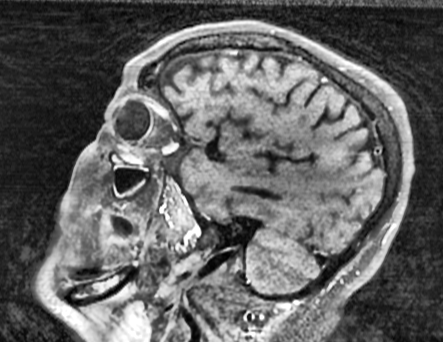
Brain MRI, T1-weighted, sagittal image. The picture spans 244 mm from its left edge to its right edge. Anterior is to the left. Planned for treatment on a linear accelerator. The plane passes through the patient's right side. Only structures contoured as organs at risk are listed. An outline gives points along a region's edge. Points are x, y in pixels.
Position of the right lens: outline 119,109 123,110 122,120 119,123 115,123 114,122 115,113. The right eye is at outline 126,97 148,105 158,120 150,143 134,152 115,148 103,131 106,110.